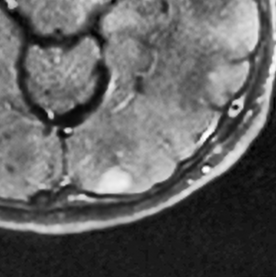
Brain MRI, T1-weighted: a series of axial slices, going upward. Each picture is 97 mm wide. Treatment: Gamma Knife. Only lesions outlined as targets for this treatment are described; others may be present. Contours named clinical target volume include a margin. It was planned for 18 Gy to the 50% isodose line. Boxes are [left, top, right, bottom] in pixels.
Axial: 11 mm across and 7 mm from front to back, box [98, 173, 128, 193].
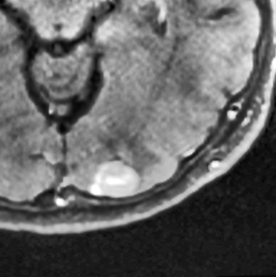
Axial: 17 mm across and 11 mm from front to back.
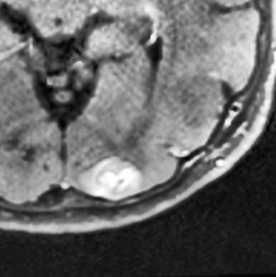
Axial: 21 mm across and 15 mm from front to back.
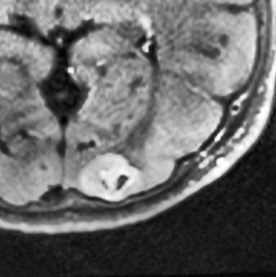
Axial: 24 mm across and 17 mm from front to back.
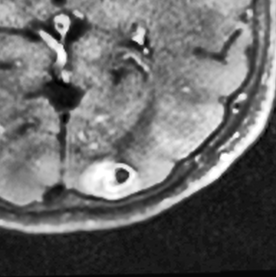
Axial: 21 mm across and 15 mm from front to back, box [80, 157, 141, 200].
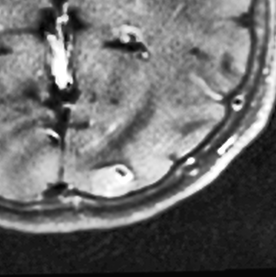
Axial: 18 mm across and 12 mm from front to back, box [87, 164, 137, 198].
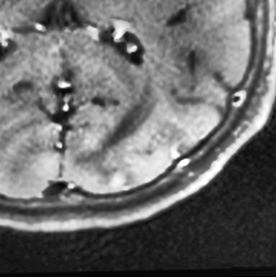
Axial: 8 mm across and 8 mm from front to back, box [103, 171, 126, 193].
- Target: a metastasis in the left occipital lobe, 24 x 17 x 22 mm (transverse, anteroposterior, craniocaudal), 3.3 mL.